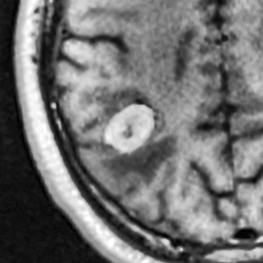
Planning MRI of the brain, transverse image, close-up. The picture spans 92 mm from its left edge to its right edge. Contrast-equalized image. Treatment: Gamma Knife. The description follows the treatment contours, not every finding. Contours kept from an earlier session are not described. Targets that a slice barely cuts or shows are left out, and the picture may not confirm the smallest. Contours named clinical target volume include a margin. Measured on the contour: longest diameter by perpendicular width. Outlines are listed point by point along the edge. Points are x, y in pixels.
A metastasis in the right posterior parietal lobe, 20 x 14 mm: outline (130, 103) (153, 109) (154, 130) (134, 152) (119, 154) (100, 133).